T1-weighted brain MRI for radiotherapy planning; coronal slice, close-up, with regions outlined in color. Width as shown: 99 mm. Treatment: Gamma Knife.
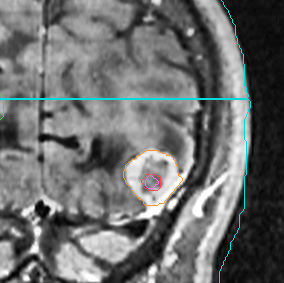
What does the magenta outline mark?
The contour of a metastasis on the left, treated in an earlier session.
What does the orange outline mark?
The gross tumor volume (GTV) of a metastasis on the left.
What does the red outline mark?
A prescription isodose surface of an earlier Gamma Knife session.
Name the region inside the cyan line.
The external contour of the head.
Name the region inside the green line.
A prescription isodose surface of an earlier Gamma Knife session.